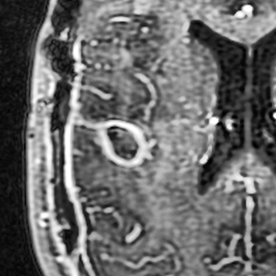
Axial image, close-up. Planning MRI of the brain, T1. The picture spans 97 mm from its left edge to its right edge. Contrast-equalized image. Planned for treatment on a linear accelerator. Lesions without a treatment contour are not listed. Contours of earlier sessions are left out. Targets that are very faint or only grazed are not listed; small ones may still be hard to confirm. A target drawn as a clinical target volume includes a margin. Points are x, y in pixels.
{"target": "tumor in the right frontoparietal region, 43 x 30 mm, (105, 135)"}